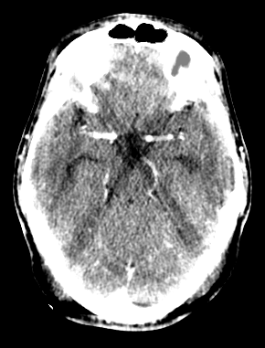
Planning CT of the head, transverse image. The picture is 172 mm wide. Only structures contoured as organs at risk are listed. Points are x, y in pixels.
Position of the brainstem: (125, 185).